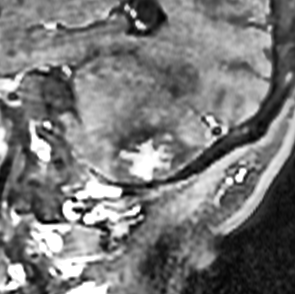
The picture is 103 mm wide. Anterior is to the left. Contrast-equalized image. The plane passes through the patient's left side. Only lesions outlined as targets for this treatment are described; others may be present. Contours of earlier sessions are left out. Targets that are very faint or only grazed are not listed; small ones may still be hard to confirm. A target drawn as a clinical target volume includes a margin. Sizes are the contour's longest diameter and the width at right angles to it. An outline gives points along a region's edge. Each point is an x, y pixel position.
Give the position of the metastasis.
There is a metastasis in the left cerebellar hemisphere, 20 x 13 mm, at outline 138,144 165,147 173,170 156,173 151,179 137,179 128,172 126,163 119,162 117,156.
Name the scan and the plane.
T1-weighted MRI of the head; sagittal slice, close-up.